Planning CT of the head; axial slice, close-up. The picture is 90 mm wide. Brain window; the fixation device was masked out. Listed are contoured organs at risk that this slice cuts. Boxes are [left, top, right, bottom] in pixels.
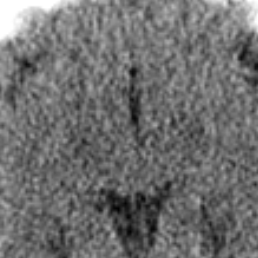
- Brainstem: box [70, 117, 202, 202].